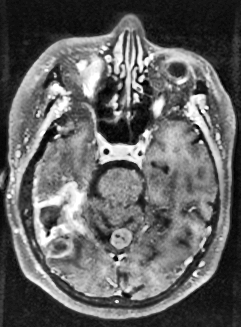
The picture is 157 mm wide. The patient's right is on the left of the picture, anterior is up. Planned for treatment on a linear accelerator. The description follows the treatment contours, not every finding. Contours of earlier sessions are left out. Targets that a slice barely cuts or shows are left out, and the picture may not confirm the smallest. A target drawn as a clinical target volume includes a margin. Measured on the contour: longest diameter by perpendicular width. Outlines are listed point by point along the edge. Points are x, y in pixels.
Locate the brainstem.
outline 115,169 129,169 141,178 141,195 130,208 109,206 98,195 99,180
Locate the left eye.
outline 169,57 188,62 192,75 186,82 176,84 164,74 164,63
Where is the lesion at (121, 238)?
There is a metastasis in the cerebellar vermis, 15 x 12 mm.
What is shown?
Axial image. T1-weighted MRI of the head.